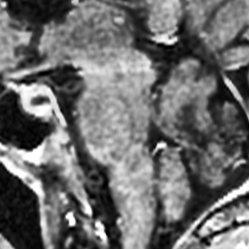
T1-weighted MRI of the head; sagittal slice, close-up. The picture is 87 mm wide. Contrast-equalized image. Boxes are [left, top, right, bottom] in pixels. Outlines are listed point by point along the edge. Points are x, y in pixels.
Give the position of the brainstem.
box [68, 53, 162, 219]
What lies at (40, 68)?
The optic chiasm.
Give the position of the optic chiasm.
outline 39,65 44,65 46,70 41,74 36,74 24,82 17,81 18,76 23,76 26,73 29,73